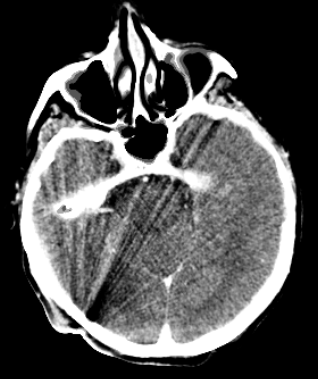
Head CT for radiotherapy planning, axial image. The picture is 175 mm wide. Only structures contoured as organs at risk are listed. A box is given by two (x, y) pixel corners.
The brainstem is at box (124, 182)-(181, 235).